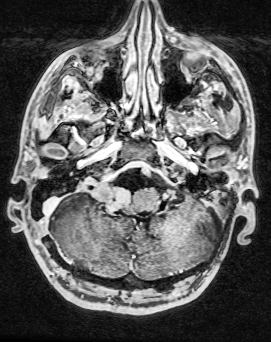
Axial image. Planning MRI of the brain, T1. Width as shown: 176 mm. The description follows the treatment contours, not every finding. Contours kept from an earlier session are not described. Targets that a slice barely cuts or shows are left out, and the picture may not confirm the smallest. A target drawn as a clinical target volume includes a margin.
- On the right, a tumor of 36 x 23 mm.